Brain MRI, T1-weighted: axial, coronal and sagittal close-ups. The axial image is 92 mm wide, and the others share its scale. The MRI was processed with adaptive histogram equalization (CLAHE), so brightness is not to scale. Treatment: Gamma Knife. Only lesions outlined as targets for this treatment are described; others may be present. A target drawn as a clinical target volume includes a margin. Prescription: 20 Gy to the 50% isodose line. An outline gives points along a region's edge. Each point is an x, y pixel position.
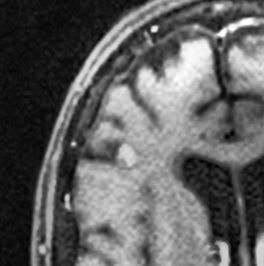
Axial: 7 mm across and 8 mm from front to back, outline 125,143 129,143 138,155 138,162 133,167 122,167 118,162 118,149.
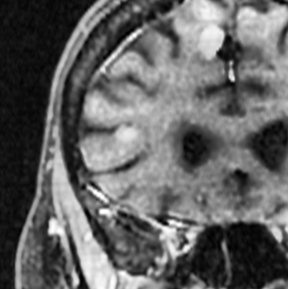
Coronal: 7 mm wide and 5 mm high, outline 120,125 136,125 138,133 133,139 120,139 117,134.
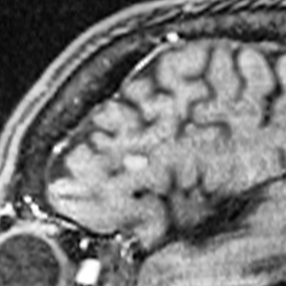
Sagittal: 8 mm from front to back and 5 mm high, outline 125,153 141,153 147,160 143,168 131,168 123,159.
Target: a metastasis in the right frontal lobe, 8 x 8 x 6 mm (transverse, anteroposterior, craniocaudal), 0.17 mL.